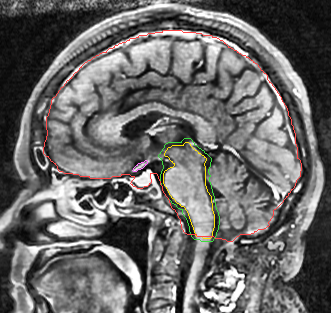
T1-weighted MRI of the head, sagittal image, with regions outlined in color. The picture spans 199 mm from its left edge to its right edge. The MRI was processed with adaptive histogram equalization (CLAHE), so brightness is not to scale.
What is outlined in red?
The brain.
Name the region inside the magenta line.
The optic chiasm.
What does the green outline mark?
The planning risk volume of the brainstem, which adds a margin to it.
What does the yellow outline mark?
The brainstem.